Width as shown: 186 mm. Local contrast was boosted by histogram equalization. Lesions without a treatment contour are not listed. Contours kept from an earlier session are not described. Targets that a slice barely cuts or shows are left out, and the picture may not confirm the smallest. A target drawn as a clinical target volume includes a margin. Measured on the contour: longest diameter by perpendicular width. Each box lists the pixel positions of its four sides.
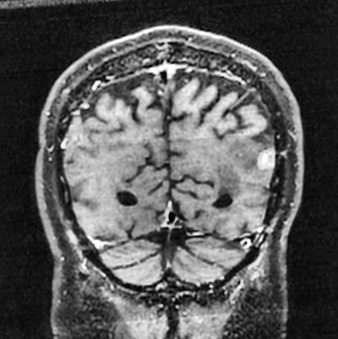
- Coronal image. Brain MRI, T1-weighted.
- A metastasis in the left parietal lobe, 13 x 11 mm: box left=258, top=148, right=276, bottom=164; box left=258, top=165, right=275, bottom=170.